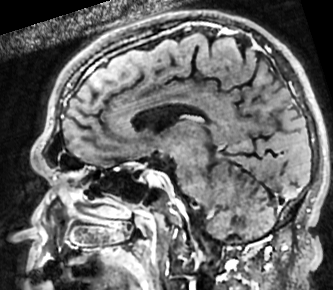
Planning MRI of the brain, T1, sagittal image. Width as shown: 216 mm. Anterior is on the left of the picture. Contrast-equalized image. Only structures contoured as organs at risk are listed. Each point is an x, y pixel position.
Position of the brainstem: (192, 162).